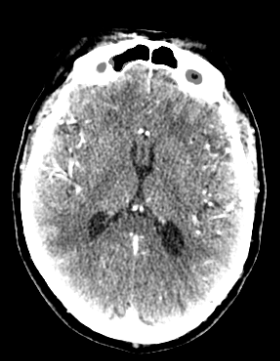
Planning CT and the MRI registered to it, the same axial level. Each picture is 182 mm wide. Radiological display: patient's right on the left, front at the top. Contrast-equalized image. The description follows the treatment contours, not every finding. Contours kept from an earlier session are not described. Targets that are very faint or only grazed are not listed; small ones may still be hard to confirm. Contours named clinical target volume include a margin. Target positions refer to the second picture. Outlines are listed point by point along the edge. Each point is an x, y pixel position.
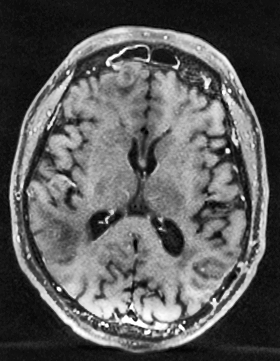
- A metastasis in the left parieto-occipital region measures 2 mm; position: outline (202, 269) (205, 269) (205, 272) (203, 272).